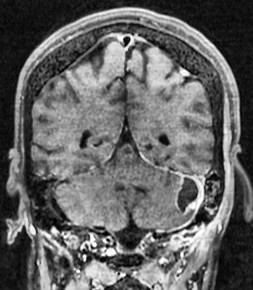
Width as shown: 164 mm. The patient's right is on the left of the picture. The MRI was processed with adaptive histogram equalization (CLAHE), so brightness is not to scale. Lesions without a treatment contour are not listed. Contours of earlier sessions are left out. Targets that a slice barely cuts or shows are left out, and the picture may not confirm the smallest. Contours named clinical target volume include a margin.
Planning MRI of the brain, coronal image. There is a surgical cavity in the left cerebellar hemisphere, 29 x 23 mm.